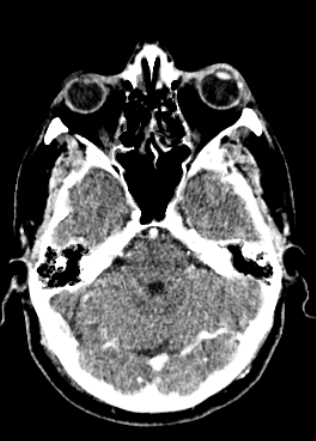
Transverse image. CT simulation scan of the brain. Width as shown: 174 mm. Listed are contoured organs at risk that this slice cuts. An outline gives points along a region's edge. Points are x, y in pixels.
Position of the brainstem: outline (144, 238) (171, 239) (188, 261) (187, 274) (145, 286) (137, 279) (128, 279) (123, 264) (133, 246). Left eye: outline (212, 55) (231, 61) (240, 75) (238, 97) (218, 111) (198, 107) (186, 89) (189, 68). The right eye is at outline (87, 65) (102, 66) (117, 80) (118, 102) (104, 117) (81, 117) (66, 100) (67, 80). Left lens: outline (216, 69) (227, 69) (229, 72) (219, 76) (210, 74) (212, 70).